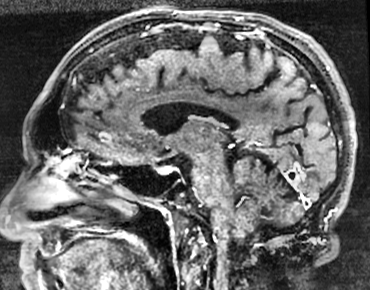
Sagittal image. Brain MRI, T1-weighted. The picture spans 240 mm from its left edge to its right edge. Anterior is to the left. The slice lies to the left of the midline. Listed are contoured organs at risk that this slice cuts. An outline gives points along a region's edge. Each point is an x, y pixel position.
{"optic chiasm": "outline 161,155 168,155 168,157 166,158 162,158 160,161 159,161 157,163 154,163 155,160 156,160 158,158 160,158 161,157"}